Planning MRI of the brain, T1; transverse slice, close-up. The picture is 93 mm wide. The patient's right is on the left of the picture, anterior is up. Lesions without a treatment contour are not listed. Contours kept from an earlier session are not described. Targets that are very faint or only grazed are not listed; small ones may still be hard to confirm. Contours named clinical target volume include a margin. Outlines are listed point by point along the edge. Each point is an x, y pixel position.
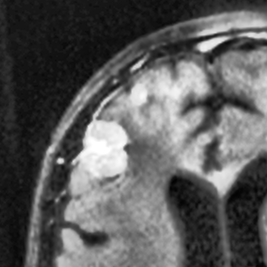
{"target": "metastasis in the right frontal lobe, 21 x 18 mm, outline (96, 121) (119, 123) (128, 135) (125, 167) (117, 174) (91, 177) (80, 167) (89, 125)"}